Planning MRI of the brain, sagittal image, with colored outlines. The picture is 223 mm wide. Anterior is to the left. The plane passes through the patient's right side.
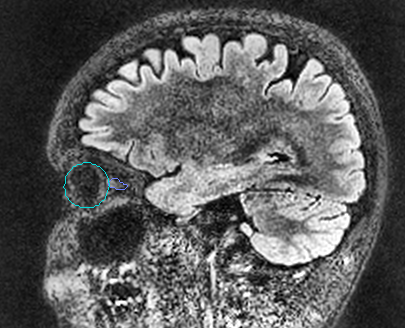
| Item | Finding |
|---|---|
| Blue | the right optic nerve |
| Cyan | the right eye |